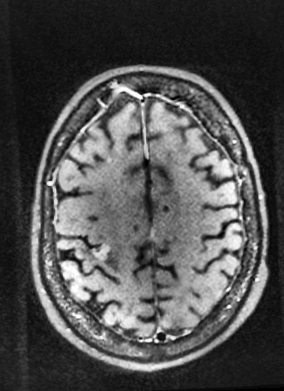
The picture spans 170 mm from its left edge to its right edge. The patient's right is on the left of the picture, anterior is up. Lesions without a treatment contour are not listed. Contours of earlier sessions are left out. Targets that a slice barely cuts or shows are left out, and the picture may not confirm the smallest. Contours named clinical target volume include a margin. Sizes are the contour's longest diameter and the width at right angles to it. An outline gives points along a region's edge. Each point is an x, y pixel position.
T1-weighted brain MRI for radiotherapy planning; transverse slice. A metastasis in the right precentral gyrus, 11 x 9 mm: outline 103,245 107,246 109,251 106,255 105,260 98,261 94,258 93,249 97,253 101,249.